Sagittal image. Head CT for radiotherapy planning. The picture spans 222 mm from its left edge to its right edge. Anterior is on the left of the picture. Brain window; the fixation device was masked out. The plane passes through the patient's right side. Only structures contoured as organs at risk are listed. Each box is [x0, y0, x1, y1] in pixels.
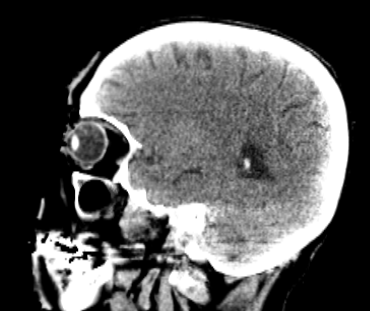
{"right eye": "box [62, 123, 107, 168]", "right lens": "box [71, 135, 78, 150]"}